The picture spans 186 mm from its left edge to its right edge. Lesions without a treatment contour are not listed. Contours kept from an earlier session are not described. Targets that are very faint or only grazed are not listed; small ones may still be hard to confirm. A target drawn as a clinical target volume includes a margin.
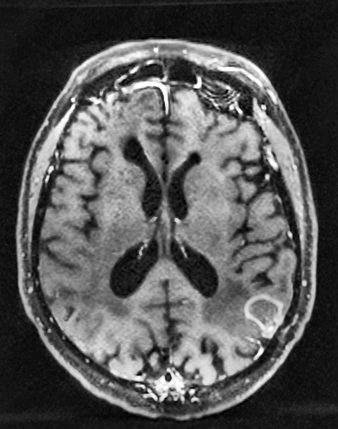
Findings: T1-weighted brain MRI for radiotherapy planning; transverse slice. A metastasis in the left parietal lobe measures 16 x 9 mm.
Impression: Metastasis in the left parietal lobe.